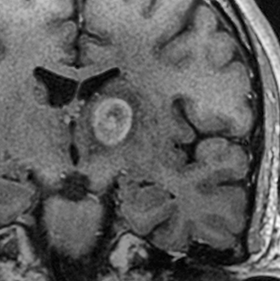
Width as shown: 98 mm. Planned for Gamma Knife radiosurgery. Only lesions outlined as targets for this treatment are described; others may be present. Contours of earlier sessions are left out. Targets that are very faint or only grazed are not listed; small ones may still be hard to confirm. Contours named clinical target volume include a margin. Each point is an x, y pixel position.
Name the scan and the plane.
Coronal image, close-up. Head MRI for radiotherapy planning.
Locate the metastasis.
A metastasis in the left thalamus measures 16 x 14 mm; position: (112, 119).